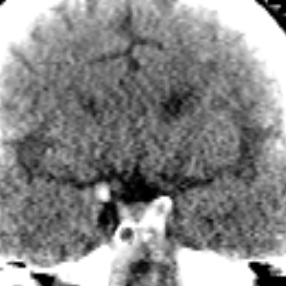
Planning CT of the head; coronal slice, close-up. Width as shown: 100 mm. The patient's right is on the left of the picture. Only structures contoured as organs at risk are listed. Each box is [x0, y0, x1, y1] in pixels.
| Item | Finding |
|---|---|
| Optic chiasm | box [118, 179, 158, 188] |